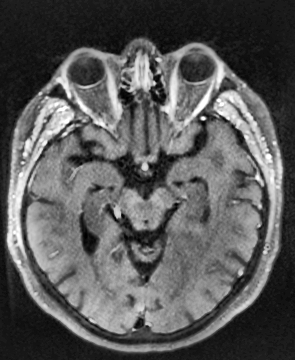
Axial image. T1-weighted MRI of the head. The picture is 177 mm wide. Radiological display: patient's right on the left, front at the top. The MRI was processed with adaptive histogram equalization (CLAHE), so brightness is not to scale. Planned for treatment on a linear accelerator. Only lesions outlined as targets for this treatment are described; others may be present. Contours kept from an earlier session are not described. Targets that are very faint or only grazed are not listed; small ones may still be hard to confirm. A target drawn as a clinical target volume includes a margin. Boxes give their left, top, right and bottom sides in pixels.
A metastasis in the right occipital lobe, 9 x 7 mm: box left=132, top=302, right=145, bottom=313. Optic chiasm: box left=133, top=157, right=156, bottom=167. The brainstem is at box left=116, top=188, right=175, bottom=229. The left optic nerve is at box left=185, top=84, right=196, bottom=106.